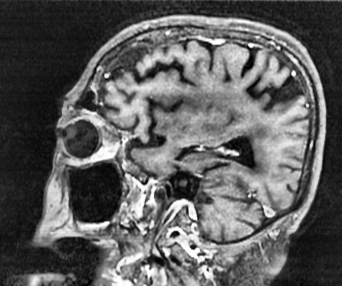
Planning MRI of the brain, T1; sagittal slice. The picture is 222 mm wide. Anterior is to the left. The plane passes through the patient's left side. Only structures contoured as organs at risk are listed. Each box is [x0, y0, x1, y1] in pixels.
Left lens: box [66, 127, 77, 140]. Left eye: box [62, 118, 103, 160].